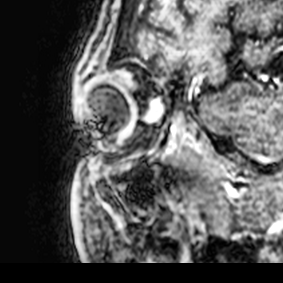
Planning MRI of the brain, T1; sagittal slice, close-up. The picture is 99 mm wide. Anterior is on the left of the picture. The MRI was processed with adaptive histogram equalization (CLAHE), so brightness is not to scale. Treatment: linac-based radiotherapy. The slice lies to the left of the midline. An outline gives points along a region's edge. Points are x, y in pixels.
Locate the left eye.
outline 102,81 131,99 131,125 120,139 90,142 71,109 82,88